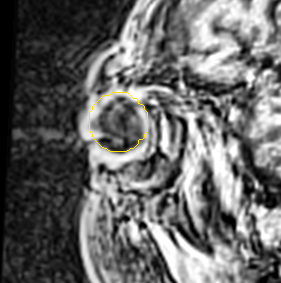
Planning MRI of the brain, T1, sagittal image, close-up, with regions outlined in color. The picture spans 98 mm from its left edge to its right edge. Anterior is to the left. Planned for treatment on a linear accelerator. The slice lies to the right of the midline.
- Yellow: the right eye.